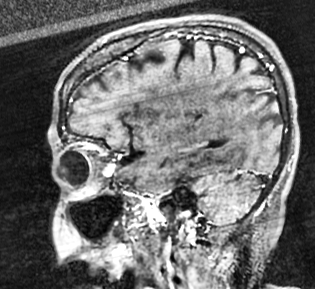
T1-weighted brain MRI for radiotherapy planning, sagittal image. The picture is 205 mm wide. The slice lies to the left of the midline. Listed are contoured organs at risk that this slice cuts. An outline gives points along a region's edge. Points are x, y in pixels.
- The left lens is at outline (59, 162) (65, 166) (65, 176) (57, 172).
- The left eye is at outline (69, 146) (86, 150) (96, 162) (96, 177) (82, 191) (60, 186) (50, 169) (54, 158).